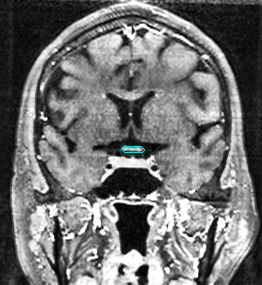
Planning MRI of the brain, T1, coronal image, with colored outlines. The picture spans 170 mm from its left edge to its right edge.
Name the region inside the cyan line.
The optic chiasm.